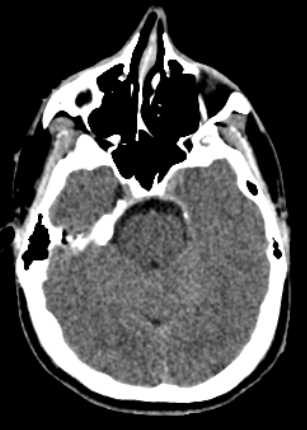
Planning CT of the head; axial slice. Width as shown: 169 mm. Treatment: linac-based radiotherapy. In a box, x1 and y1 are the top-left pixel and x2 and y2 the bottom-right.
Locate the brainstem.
box x1=121 y1=215 x2=184 y2=263